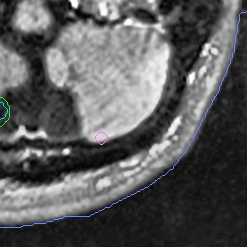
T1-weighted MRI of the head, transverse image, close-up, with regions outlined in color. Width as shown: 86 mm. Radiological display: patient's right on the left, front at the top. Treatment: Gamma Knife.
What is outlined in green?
A prescription isodose surface of an earlier Gamma Knife session.
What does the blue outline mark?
The external contour of the head.
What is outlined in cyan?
The contour of a metastasis in the right cerebellar hemisphere, treated in an earlier session.
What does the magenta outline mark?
A prescription isodose surface of an earlier Gamma Knife session.